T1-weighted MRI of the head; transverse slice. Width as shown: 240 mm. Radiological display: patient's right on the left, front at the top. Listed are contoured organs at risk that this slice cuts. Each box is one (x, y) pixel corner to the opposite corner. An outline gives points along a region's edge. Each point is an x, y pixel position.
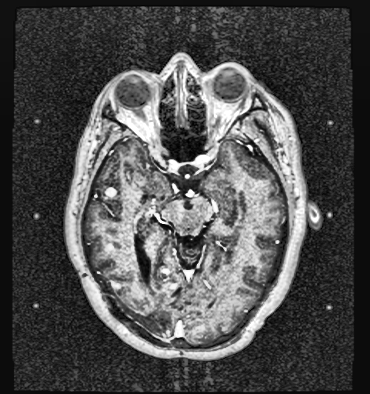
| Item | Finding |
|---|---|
| Right lens | box (125, 76) to (139, 82) |
| Left eye | box (210, 64) to (248, 102) |
| Brainstem | box (165, 195) to (212, 236) |
| Right eye | box (114, 69) to (153, 109) |
| Right optic nerve | outline 141,107 145,109 146,113 149,116 153,131 155,132 156,137 160,144 169,152 167,158 154,146 152,139 139,115 139,109 |